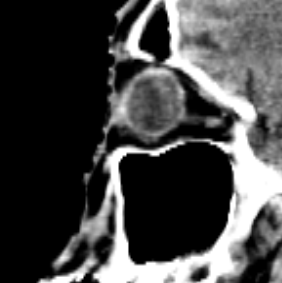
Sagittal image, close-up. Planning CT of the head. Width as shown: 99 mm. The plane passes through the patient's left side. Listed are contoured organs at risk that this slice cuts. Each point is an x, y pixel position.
Position of the left optic nerve: (204, 121). The left eye is at (152, 103).